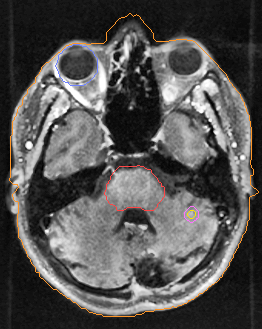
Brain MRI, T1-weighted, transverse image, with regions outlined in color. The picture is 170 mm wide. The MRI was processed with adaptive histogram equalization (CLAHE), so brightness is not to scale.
- Yellow: the gross tumor volume (GTV) of a metastasis in the left cerebellar hemisphere.
- Magenta: the planning target volume (PTV).
- Blue: the right eye.
- Orange: the external contour of the head.
- Red: the brainstem.